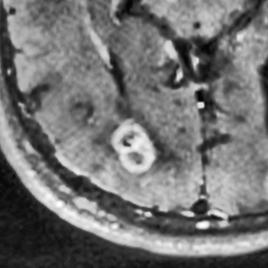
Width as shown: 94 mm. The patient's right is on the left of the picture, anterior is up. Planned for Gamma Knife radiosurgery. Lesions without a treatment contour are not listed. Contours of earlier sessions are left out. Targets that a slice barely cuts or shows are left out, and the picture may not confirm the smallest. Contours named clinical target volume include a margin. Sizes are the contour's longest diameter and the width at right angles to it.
{"study": "Transverse image, close-up. T1-weighted brain MRI for radiotherapy planning", "target": "metastasis in the right parieto-occipital region, 20 x 14 mm"}